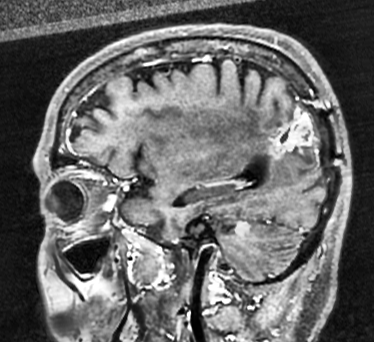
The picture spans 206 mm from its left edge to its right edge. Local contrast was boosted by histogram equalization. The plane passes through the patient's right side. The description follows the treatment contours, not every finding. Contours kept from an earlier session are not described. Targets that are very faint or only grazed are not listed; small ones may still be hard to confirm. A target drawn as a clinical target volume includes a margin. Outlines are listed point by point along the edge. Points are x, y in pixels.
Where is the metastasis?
A metastasis in the right parietal lobe, 8 x 6 mm: outline 298,108 301,109 301,121 292,121 292,116.
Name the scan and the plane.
T1-weighted brain MRI for radiotherapy planning; sagittal slice.
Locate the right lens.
outline 49,196 55,197 55,201 59,207 58,210 51,209 49,205
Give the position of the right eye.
outline 58,178 73,179 86,192 86,209 74,223 55,223 43,207 46,187